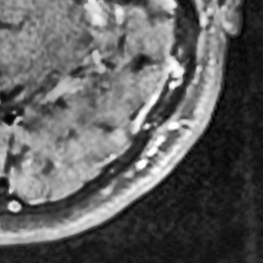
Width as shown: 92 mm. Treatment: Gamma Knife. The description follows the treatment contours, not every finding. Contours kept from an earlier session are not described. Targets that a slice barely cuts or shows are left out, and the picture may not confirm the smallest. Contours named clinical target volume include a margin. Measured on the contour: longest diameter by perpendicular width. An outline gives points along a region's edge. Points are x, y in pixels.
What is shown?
Planning MRI of the brain, T1; axial slice, close-up.
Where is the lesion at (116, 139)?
There is a metastasis on the left, 6 mm.